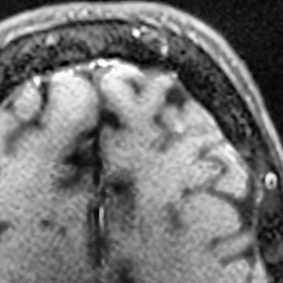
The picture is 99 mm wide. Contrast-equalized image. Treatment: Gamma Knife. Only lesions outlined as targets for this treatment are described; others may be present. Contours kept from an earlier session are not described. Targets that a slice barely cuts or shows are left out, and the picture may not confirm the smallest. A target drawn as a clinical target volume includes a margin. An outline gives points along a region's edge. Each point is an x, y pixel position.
Head MRI for radiotherapy planning, transverse image, close-up. A metastasis in the left frontal lobe measures 2 mm; position: outline (176, 129) (183, 130) (179, 136).